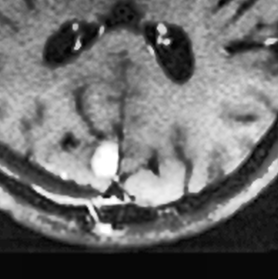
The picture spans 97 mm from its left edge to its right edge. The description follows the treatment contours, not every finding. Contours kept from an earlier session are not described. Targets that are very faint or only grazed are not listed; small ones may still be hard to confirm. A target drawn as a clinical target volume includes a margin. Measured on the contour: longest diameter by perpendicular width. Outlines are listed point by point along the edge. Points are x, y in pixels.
Findings: T1-weighted MRI of the head; transverse slice, close-up. There is a metastasis in the right parieto-occipital region, 13 x 10 mm, at outline 104,143 118,147 117,177 97,179 92,160.
Impression: Metastasis in the right parieto-occipital region.